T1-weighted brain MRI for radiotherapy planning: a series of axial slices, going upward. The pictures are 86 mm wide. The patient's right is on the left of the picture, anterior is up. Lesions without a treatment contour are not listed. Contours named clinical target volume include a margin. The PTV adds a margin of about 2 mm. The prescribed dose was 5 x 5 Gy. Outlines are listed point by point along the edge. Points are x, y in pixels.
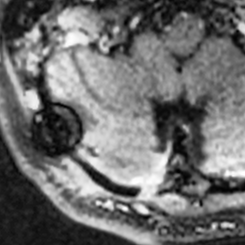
Axial: 19 mm across and 15 mm from front to back, outline (87, 137) (106, 141) (121, 156) (129, 177) (105, 179) (86, 167) (76, 154) (76, 144).
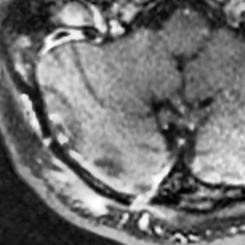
Axial: 39 mm across and 30 mm from front to back, outline (59, 113) (81, 125) (102, 127) (117, 135) (129, 147) (139, 168) (153, 178) (155, 189) (144, 198) (132, 198) (107, 189) (82, 167) (66, 145) (52, 139) (46, 131) (44, 119).
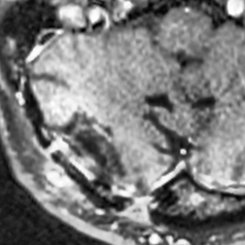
Axial: 36 mm across and 34 mm from front to back, outline (78, 104) (91, 107) (129, 154) (147, 182) (139, 197) (126, 200) (100, 189) (50, 141) (44, 121).
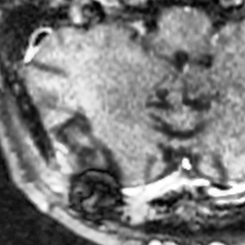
Axial: 28 mm across and 32 mm from front to back.
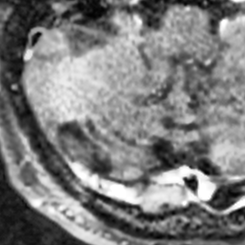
Axial: 28 mm across and 27 mm from front to back, outline (73, 116) (131, 158) (138, 168) (131, 181) (100, 195) (66, 167) (56, 149) (56, 127).
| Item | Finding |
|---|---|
| Target | surgical cavity in the right cerebellar hemisphere, 40 x 34 x 26 mm, 9.2 mL |